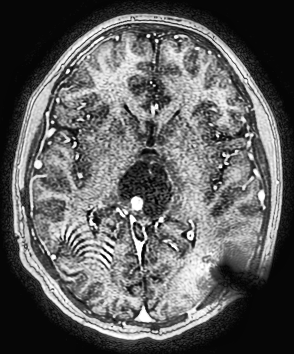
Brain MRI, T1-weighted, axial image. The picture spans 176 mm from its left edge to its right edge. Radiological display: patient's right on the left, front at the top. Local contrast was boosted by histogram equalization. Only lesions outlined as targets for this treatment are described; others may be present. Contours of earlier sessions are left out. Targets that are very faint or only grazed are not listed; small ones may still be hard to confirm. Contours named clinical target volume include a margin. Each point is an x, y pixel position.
A tumor on the right, 10 mm: (135, 203).